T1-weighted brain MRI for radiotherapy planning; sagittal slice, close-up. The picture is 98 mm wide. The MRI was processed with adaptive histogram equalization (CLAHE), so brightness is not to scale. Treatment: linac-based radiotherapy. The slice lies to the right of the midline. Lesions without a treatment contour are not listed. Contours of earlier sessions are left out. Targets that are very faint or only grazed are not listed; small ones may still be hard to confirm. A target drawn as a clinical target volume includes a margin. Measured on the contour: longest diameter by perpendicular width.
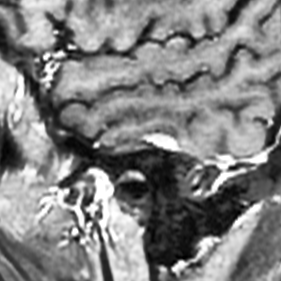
{"target": "metastasis in the right temporo-occipital region, 12 x 6 mm"}